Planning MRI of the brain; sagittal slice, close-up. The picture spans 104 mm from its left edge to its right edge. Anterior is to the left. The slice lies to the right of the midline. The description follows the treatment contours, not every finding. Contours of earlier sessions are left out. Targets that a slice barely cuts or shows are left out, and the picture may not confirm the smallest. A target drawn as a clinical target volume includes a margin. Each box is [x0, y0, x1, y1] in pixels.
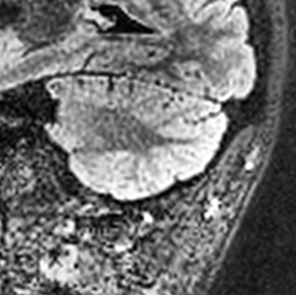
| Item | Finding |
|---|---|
| Target | metastasis in the right cerebellar hemisphere, 6 mm, box [118, 147, 131, 162] |